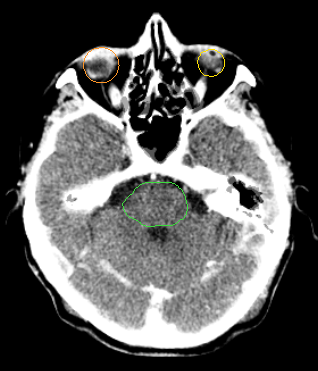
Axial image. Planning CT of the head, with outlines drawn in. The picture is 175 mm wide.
{"green": "the brainstem", "orange": "the right eye", "yellow": "the left eye"}